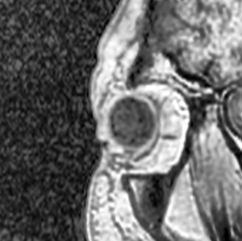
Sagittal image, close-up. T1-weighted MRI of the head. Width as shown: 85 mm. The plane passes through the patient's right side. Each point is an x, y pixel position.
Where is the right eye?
(125, 123)